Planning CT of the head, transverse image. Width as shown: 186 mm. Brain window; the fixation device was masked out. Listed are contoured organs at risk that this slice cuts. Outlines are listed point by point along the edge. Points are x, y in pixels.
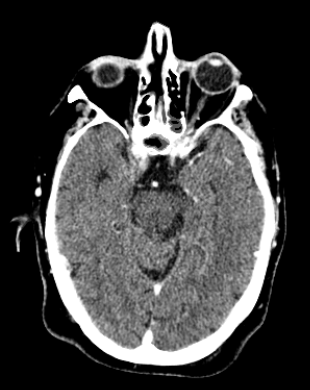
Findings: Right optic nerve: outline 134,125 149,145 148,149 142,149 138,144 137,135 134,131. The brainstem is at outline 144,191 172,193 181,199 182,209 166,232 147,228 135,213 133,201. The left eye is at outline 206,51 226,54 235,66 234,84 221,96 205,96 191,81 192,64. Position of the right eye: outline 101,49 121,54 128,71 122,83 107,91 94,85 86,75 87,62. Left optic nerve: outline 202,96 204,96 203,107 193,130 189,136 182,143 176,145 175,148 172,146 173,139 177,138 186,128 187,124 190,120 200,98. Position of the left lens: outline 206,59 215,59 221,64 215,67 208,66 205,64.